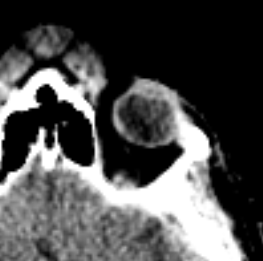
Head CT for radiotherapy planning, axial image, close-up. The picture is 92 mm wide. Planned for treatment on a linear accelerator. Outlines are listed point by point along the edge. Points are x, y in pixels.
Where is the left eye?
outline 138,83 160,83 180,98 184,128 163,149 135,149 118,134 118,98